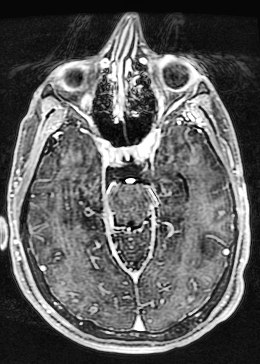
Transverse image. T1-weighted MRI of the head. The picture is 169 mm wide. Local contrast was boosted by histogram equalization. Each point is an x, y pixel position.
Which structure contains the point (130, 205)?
The brainstem.
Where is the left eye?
(174, 75)
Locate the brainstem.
(130, 205)